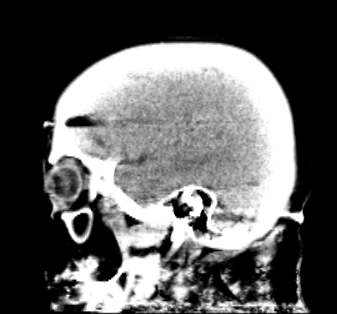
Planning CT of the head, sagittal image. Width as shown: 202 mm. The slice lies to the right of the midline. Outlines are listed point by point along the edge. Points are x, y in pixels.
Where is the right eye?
outline 56,170 70,171 78,179 78,196 69,205 53,205 44,195 44,181